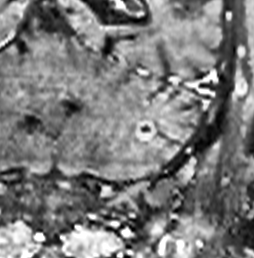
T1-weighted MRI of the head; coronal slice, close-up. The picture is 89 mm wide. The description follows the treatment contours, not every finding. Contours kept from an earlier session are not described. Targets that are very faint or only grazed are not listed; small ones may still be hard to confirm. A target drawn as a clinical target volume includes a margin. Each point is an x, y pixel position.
{"target": "metastasis in the left cerebellar hemisphere, 9 mm, (146, 131)"}